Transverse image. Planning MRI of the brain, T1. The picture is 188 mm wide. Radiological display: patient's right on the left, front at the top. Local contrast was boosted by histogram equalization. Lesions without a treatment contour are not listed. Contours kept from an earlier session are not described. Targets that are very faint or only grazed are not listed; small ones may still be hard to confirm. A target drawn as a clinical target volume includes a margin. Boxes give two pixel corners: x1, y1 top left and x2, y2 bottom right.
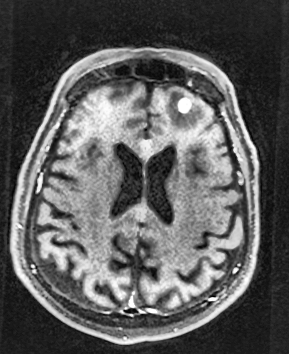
- A metastasis in the left frontal lobe measures 10 x 8 mm; position: box x1=179 y1=97 x2=191 y2=112.